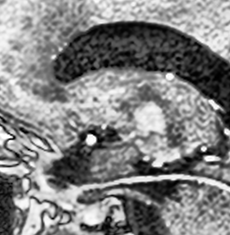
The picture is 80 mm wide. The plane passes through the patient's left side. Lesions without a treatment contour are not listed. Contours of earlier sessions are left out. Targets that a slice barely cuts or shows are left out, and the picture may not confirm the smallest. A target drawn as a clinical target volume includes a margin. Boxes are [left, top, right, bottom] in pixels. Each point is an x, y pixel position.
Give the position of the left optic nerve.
box [9, 140, 29, 152]
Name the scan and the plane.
T1-weighted brain MRI for radiotherapy planning; sagittal slice, close-up.
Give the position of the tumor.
There is a tumor on the left, 14 x 12 mm, at box [133, 100, 167, 135].